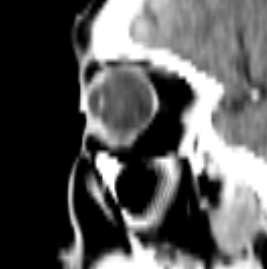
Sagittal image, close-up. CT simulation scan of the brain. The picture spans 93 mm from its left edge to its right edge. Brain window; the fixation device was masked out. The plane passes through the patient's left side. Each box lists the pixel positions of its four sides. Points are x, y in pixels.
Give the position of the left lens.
box left=90, top=90, right=103, bottom=118
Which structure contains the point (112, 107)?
The left eye.
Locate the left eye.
box left=74, top=66, right=151, bottom=146